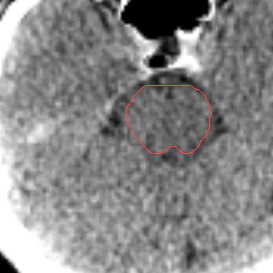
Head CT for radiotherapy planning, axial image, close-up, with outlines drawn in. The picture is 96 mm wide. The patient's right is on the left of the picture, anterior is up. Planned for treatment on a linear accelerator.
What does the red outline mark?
The brainstem.